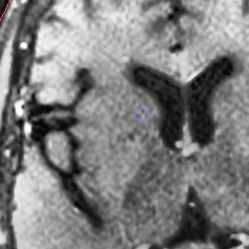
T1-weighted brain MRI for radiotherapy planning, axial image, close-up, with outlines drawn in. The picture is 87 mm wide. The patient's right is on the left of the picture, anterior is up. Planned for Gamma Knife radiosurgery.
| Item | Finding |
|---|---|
| Blue | the prescription isodose surface of an earlier Gamma Knife session (18 Gy, 75% line) |
| Red | the external contour of the head |